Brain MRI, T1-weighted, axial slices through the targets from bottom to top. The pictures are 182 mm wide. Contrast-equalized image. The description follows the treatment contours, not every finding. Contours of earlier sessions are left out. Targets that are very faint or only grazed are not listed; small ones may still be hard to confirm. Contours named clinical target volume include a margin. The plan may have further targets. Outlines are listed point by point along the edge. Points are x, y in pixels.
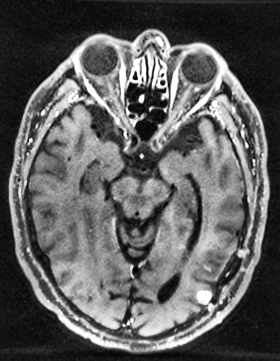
There is a metastasis in the left occipital lobe, 11 mm, at outline 200,290 208,290 213,293 209,304 204,305 198,301 197,293.
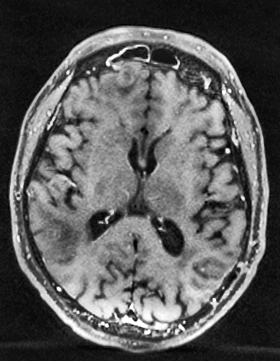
There is a metastasis in the left parieto-occipital region, 2 mm, at outline 202,269 205,269 205,272 203,272.
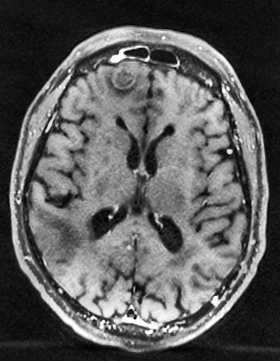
A metastasis in the right occipital lobe, 3 mm: outline 129,246 132,248 131,251 129,251 127,248.
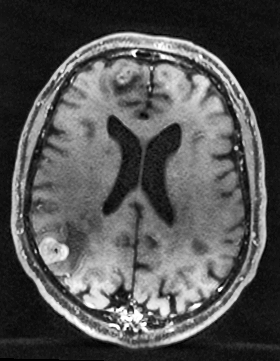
A metastasis in the right parietal lobe, 20 x 19 mm: outline 47,237 56,238 60,243 70,249 69,255 64,261 59,261 49,266 44,263 39,252 42,241. A metastasis in the right frontal lobe, 11 x 9 mm: outline 122,66 131,69 132,76 129,80 120,80 116,76 117,69.
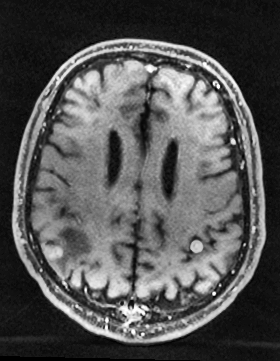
There is a metastasis in the right parietal lobe, 14 x 11 mm, at outline 45,246 52,247 61,246 65,251 64,257 55,262 48,261 43,253 43,249. A metastasis in the left parietal lobe, 9 mm: outline 196,241 203,243 204,246 203,252 199,254 195,254 190,250 190,246 192,243.
- Six targets were outlined, 4.3 mL in all.
- The largest is the metastasis in the right parietal lobe, 2.9 mL.